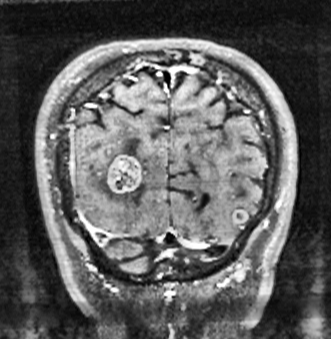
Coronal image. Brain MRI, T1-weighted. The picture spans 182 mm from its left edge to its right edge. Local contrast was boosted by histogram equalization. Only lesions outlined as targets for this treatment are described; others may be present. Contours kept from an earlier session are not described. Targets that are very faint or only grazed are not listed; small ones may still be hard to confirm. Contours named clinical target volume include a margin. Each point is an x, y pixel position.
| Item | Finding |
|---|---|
| Target 1 | metastasis in the right parieto-occipital region, 22 x 20 mm, (123, 175) |
| Target 2 | metastasis on the left, 10 x 8 mm, (238, 217) |